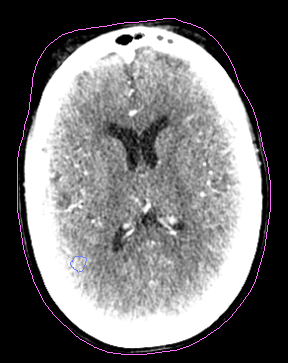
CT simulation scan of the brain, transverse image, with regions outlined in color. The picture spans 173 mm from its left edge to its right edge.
- Blue: the gross tumor volume (GTV) of a metastasis in the right temporoparietal region.
- Magenta: the external contour of the head.